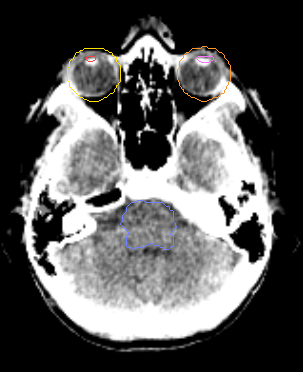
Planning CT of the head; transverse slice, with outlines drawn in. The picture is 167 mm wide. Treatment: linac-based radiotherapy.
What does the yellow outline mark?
The right eye.
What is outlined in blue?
The brainstem.
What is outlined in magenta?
The left lens.
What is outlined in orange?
The left eye.
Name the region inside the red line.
The right lens.